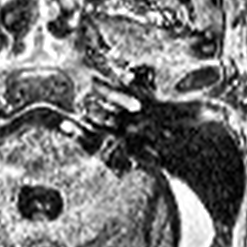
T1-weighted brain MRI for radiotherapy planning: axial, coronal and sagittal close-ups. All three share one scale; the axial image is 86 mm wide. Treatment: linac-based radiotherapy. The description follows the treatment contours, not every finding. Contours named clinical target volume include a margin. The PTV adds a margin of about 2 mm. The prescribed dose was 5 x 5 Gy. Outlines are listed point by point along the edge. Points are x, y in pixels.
Axial: 16 mm across and 13 mm from front to back, outline 126,127 145,127 146,137 124,149 114,164 102,164 101,147.
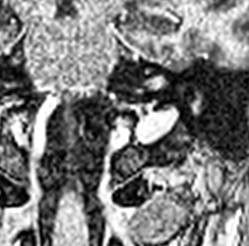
Coronal: 11 mm wide and 8 mm high, outline 165,71 175,78 175,95 143,95 149,77 162,76.
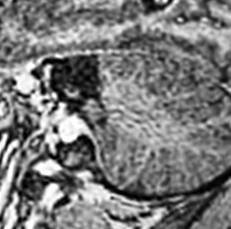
Sagittal: 9 mm from front to back and 6 mm high, outline 71,83 79,83 83,89 92,89 91,99 89,101 71,101 68,95.
Target: a lesion in the left internal auditory canal, 16 x 15 x 10 mm (transverse, anteroposterior, craniocaudal), 0.52 mL. It abuts the left cochlea.